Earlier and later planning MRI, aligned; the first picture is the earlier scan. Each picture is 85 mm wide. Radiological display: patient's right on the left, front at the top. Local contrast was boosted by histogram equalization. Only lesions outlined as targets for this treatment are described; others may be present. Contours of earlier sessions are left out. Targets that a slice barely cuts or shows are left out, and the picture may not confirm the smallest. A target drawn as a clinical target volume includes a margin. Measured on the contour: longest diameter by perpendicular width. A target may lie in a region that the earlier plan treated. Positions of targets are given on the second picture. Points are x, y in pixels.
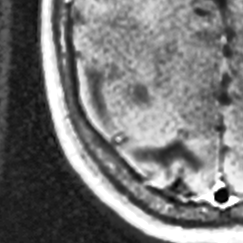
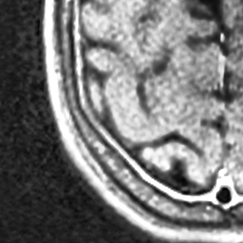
- New target on the later scan: a metastasis in the right parietal lobe, 5 mm, position (149, 153). The earlier plan had no target at this site.